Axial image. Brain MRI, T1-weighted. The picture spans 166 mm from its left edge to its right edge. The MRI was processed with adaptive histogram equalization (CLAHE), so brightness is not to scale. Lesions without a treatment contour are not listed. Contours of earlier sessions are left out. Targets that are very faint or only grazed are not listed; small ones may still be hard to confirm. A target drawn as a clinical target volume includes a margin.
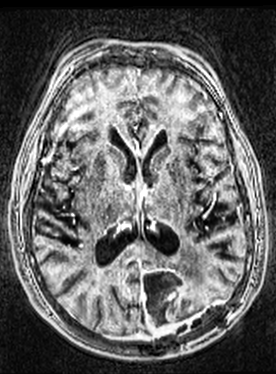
- There is a clinical target volume around a surgical cavity in the left parieto-occipital region, 45 x 36 mm.